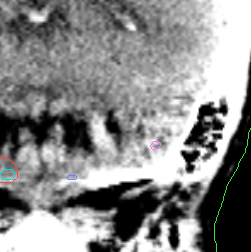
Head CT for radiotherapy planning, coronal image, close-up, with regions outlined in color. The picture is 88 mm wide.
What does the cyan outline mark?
The contour of a resection cavity in the right posterior fossa, treated in an earlier session.
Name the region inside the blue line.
The gross tumor volume (GTV) of a metastasis in the cerebellum.
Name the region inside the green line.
The external contour of the head.
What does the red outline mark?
The prescription isodose surface of an earlier Gamma Knife session (15 Gy, 51% line).
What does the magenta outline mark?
The gross tumor volume (GTV) of a metastasis in the left cerebellar hemisphere.